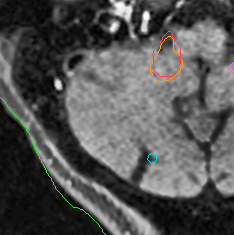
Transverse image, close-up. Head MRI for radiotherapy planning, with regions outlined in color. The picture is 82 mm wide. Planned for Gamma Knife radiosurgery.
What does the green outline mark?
The external contour of the head.
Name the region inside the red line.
The contour of a resection cavity in the right posterior fossa, treated in an earlier session.
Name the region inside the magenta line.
A prescription isodose surface of an earlier Gamma Knife session.
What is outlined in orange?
A prescription isodose surface of an earlier Gamma Knife session.
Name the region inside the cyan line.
A prescription isodose surface of an earlier Gamma Knife session.